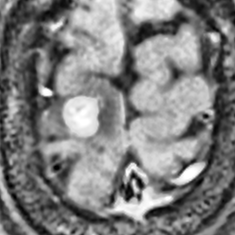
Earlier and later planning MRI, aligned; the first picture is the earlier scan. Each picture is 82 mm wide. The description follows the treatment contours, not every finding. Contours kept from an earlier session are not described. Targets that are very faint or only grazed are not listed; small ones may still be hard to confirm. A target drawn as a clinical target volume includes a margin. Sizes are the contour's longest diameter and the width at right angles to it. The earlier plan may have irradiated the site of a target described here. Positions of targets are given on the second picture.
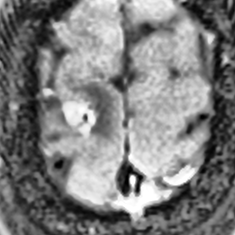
On the later scan the metastasis in the right frontal lobe was outlined again, 14 x 10 mm. Its outlined volume was 1.7 mL in the earlier plan and is 0.80 mL now.